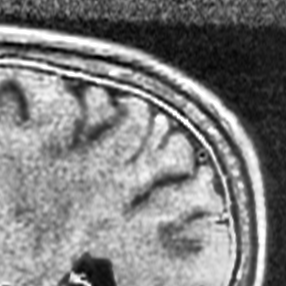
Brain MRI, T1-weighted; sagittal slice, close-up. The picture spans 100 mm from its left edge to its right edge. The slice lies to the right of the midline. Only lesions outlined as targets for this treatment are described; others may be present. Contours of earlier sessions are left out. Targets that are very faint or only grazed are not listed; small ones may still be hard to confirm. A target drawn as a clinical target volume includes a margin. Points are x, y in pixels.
Findings: A metastasis in the right parietal lobe, 5 mm: (160, 120).
Impression: Metastasis in the right parietal lobe.